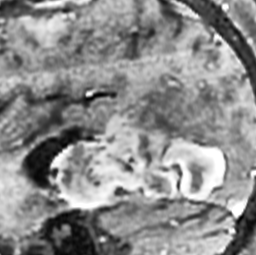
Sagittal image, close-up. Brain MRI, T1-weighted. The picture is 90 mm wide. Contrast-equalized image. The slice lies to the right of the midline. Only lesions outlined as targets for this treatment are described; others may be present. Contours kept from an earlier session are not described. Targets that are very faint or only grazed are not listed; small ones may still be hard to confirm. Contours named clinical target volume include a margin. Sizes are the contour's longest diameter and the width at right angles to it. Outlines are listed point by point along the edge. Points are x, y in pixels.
- A resection cavity in the right temporal region measures 70 x 35 mm; position: outline 109,112 134,115 143,127 175,138 219,144 225,179 202,200 124,197 98,209 50,209 43,200 28,199 40,189 31,182 48,178 52,156 91,136 86,130 99,129.
- Right cochlea: outline 50,227 65,227 67,238 70,241 50,242 47,239 47,230.